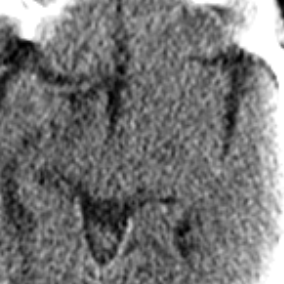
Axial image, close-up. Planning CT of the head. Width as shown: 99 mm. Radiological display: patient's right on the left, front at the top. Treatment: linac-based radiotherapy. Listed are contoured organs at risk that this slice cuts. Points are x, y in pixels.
Position of the brainstem: (112, 165).